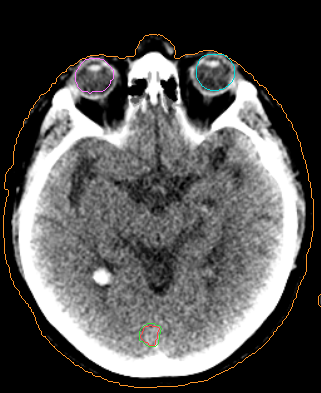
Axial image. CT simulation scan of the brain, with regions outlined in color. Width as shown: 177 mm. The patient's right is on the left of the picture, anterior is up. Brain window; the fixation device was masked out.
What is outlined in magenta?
The right eye.
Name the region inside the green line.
The combined planning target volume of several targets.
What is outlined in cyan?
The left eye.
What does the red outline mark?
The gross tumor volume (GTV) of a metastasis in the right occipital lobe.
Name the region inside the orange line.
The external contour of the head.